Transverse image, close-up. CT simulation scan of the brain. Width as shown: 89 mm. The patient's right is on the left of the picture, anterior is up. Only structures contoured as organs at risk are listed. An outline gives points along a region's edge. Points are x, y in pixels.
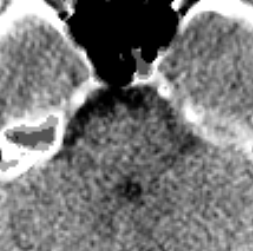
Findings: Brainstem: outline (138, 108) (162, 115) (181, 156) (181, 174) (152, 186) (106, 186) (95, 176) (77, 176) (72, 159) (84, 125) (102, 112).